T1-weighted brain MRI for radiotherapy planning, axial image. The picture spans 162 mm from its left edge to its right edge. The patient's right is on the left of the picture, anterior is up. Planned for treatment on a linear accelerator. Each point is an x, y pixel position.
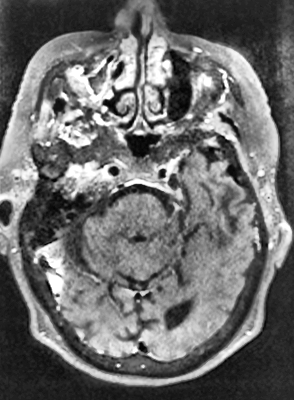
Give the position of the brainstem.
(134, 213)